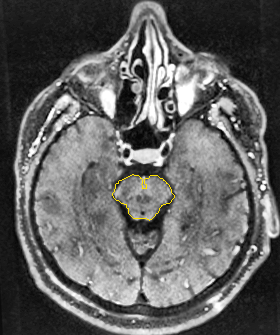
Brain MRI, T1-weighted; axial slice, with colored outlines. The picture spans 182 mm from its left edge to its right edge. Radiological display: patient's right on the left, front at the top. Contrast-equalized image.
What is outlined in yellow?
The brainstem.